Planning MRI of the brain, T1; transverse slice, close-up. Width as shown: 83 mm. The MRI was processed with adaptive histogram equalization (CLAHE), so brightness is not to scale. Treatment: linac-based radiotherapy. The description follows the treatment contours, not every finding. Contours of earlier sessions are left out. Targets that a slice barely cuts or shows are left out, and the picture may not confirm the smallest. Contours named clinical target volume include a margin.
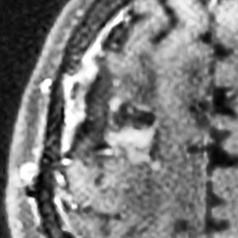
- A resection cavity in the right frontal region measures 45 x 35 mm.